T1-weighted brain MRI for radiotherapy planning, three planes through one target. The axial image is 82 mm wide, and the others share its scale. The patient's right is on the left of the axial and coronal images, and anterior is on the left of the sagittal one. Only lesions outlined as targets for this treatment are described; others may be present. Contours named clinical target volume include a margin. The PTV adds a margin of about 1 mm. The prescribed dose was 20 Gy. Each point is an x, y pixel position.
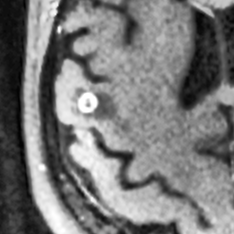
Axial: 7 mm across and 8 mm from front to back, (86, 101).
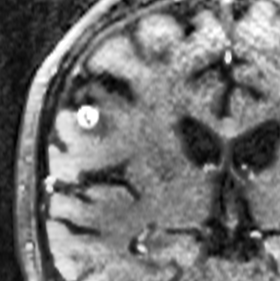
Coronal: 7 mm wide and 8 mm high, (86, 120).
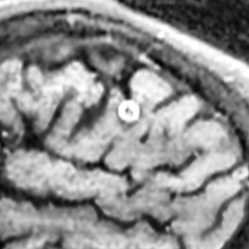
Sagittal: 8 mm from front to back and 8 mm high, (127, 111).
- Target: a metastasis in the right parietal lobe, 7 x 8 x 8 mm (transverse, anteroposterior, craniocaudal), 0.22 mL.